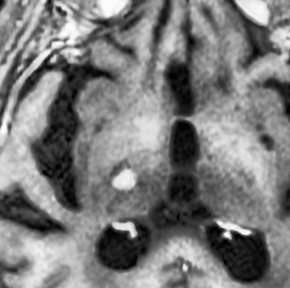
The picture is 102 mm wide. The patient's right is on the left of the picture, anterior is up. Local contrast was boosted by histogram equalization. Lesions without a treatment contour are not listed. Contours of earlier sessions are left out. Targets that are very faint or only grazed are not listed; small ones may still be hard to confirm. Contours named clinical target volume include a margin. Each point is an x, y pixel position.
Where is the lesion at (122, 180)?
In the right internal capsule, a metastasis of 9 x 6 mm.
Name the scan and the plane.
T1-weighted brain MRI for radiotherapy planning, transverse image, close-up.